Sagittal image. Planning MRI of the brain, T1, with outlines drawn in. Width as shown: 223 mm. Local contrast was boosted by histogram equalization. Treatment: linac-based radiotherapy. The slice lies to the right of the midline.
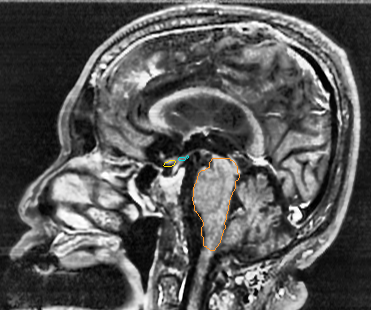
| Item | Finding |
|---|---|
| Cyan | the right optic tract |
| Orange | the brainstem |
| Yellow | the optic chiasm |